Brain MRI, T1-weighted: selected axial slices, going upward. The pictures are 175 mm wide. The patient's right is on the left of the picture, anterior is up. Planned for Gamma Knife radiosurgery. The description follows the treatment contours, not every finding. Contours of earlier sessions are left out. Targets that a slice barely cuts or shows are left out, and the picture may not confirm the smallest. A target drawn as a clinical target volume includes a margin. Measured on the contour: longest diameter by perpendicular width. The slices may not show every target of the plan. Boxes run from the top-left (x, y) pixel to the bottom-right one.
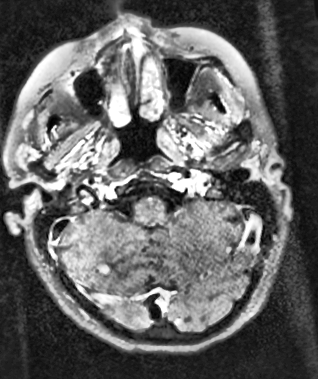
There is a metastasis on the left, 5 mm, at box (175, 319) to (182, 326).
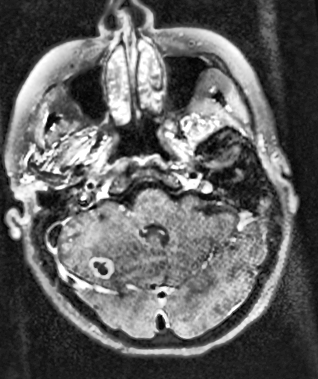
A metastasis in the right cerebellar hemisphere measures 16 x 12 mm; position: box (87, 257) to (114, 279).
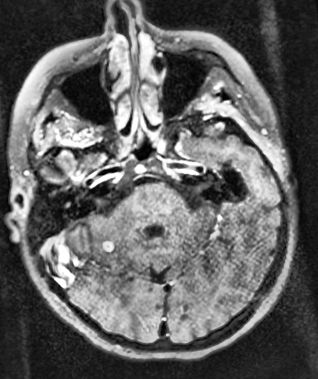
A metastasis in the right cerebellar hemisphere measures 8 mm.
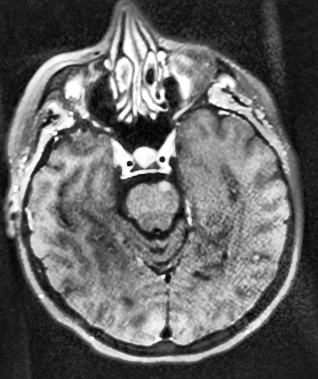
There is a metastasis in the brainstem, 6 mm.
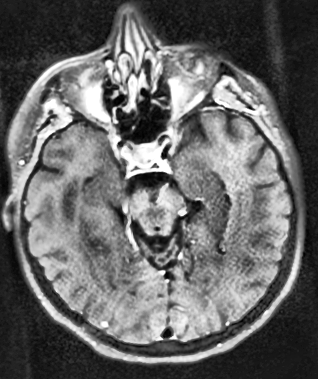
There is a metastasis in the right occipital lobe, 4 mm, at box (101, 321) to (108, 327).
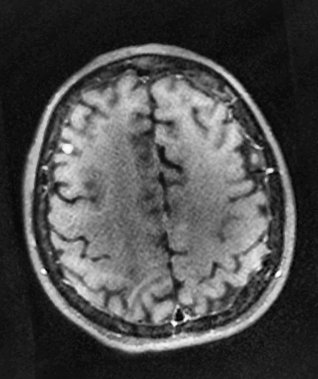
A metastasis in the right frontal lobe, 7 x 6 mm: box (64, 143) to (74, 155).
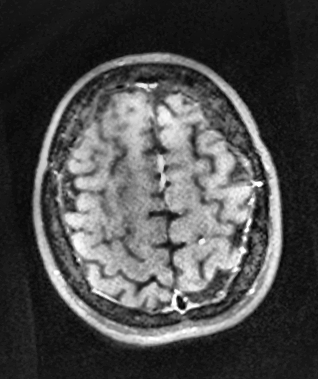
A metastasis in the left frontal lobe, 5 mm: box (199, 237) to (207, 245).
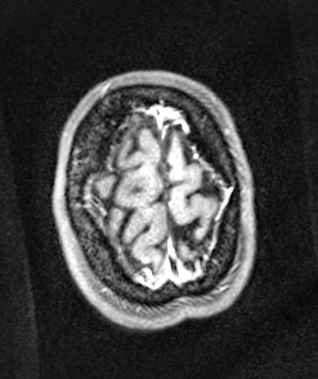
A metastasis in the right frontoparietal region, 4 mm: box (143, 257) to (150, 264).
Findings: Eight targets were outlined, 1.2 mL in all. Largest target: metastasis in the right cerebellar hemisphere, 0.80 mL.